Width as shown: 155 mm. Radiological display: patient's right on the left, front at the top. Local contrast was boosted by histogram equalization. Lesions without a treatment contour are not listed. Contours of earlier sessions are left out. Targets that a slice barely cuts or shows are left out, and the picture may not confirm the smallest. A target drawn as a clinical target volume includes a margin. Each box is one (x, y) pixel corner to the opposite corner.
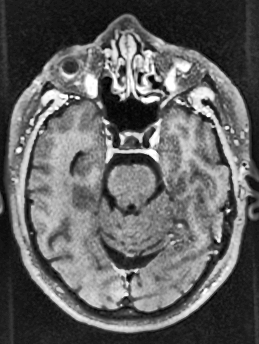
Findings: Head MRI for radiotherapy planning; transverse slice. There is a metastasis on the left, 2 mm, at box (179, 222) to (182, 225).
Impression: Metastasis on the left.